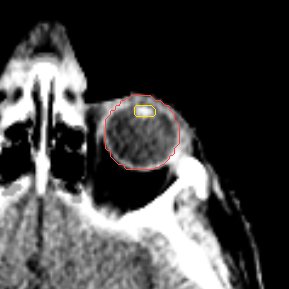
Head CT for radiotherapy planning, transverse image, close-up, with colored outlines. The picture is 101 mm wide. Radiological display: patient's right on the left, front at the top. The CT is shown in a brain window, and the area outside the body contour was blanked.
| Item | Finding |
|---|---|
| Red | the left eye |
| Yellow | the left lens |